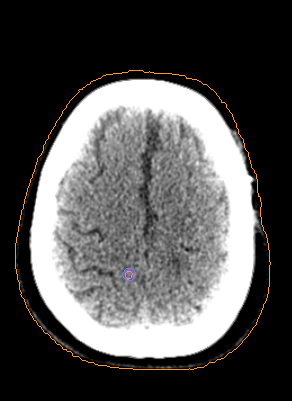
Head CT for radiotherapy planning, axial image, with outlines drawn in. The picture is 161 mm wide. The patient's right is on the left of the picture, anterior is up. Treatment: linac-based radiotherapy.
- Magenta: the gross tumor volume (GTV) of a metastasis in the right frontal lobe.
- Blue: the combined planning target volume of several targets.
- Orange: the external contour of the head.